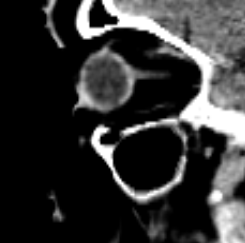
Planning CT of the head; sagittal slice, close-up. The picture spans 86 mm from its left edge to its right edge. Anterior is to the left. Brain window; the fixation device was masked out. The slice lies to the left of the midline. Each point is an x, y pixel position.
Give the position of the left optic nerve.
(144, 72)
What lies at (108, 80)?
The left eye.
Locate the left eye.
(108, 80)